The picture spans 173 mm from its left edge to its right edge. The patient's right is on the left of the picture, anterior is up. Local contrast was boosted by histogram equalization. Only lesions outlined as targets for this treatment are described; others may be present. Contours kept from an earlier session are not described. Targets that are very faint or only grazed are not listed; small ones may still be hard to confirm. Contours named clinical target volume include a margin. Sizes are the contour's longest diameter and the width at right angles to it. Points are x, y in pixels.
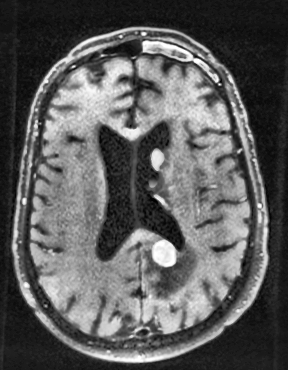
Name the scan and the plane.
Brain MRI, T1-weighted; axial slice.
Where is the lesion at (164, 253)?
In or next to the ventricles, a tumor of 17 x 15 mm.
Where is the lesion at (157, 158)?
There is a tumor in or next to the ventricles, 13 x 7 mm.